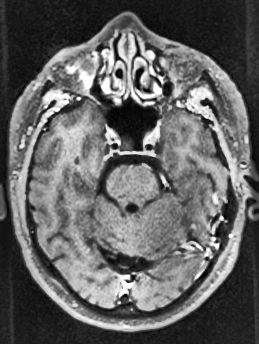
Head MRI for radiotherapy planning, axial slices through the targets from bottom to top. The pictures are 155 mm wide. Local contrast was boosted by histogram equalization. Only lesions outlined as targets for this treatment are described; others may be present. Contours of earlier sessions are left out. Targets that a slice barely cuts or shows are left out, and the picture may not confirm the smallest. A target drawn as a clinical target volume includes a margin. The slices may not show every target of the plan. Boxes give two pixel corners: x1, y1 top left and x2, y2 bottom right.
A metastasis on the left, 4 mm: box x1=190 y1=224 x2=196 y2=229.
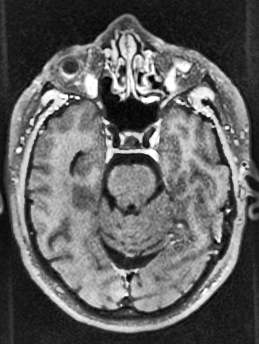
A metastasis on the left, 2 mm: box x1=179 y1=222 x2=182 y2=225.
The plan has two targets with a total volume of 0.016 mL. The largest is the metastasis on the left, 0.011 mL.